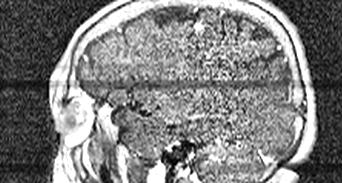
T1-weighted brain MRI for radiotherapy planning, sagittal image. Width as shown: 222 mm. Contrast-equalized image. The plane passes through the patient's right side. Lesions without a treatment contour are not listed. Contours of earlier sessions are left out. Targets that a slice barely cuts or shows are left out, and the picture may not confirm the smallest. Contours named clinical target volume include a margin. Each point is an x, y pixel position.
Findings: There is a metastasis on the right, 7 x 5 mm, at (85, 68). There is a metastasis on the right, 9 x 8 mm, at (199, 26).
Impression: 2 targets described on this slice.